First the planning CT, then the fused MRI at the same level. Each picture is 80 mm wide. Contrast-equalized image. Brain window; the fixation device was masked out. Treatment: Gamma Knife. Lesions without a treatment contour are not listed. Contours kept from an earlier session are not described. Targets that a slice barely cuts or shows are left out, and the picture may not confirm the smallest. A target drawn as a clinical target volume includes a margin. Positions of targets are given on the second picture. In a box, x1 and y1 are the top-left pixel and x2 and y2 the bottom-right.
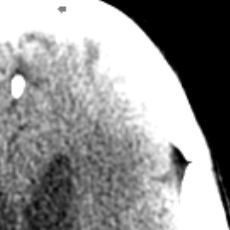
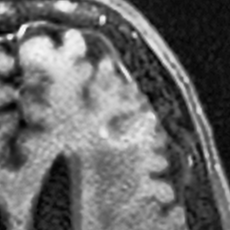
{"target": "metastasis in the left frontal lobe, 3 mm, box x1=100 y1=133 x2=107 y2=139"}